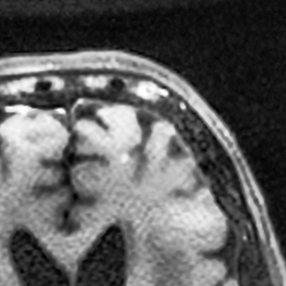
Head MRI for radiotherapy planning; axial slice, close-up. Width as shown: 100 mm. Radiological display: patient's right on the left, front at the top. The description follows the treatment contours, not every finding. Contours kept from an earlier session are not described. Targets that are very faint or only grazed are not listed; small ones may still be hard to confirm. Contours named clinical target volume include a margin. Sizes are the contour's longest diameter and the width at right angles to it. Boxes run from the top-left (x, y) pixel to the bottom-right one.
{"target": "metastasis in the left frontal lobe, 2 mm, box (120, 158) to (127, 163)"}